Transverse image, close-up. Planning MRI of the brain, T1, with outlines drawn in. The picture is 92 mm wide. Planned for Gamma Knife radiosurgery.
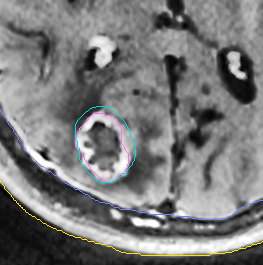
- Magenta: the gross tumor volume (GTV) of a metastasis in the right parieto-occipital region.
- Cyan: the prescription isodose surface of an earlier Gamma Knife session (18 Gy, 50% line).
- Yellow: the external contour of the head.
- Blue: the brain.